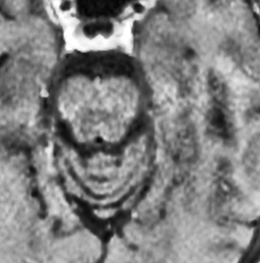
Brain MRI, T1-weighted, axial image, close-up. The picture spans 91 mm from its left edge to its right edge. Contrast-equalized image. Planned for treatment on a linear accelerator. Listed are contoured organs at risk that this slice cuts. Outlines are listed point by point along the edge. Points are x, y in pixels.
- Brainstem: outline 78,72 96,84 110,74 126,74 138,83 138,112 118,147 80,147 74,141 74,127 60,113 60,85.